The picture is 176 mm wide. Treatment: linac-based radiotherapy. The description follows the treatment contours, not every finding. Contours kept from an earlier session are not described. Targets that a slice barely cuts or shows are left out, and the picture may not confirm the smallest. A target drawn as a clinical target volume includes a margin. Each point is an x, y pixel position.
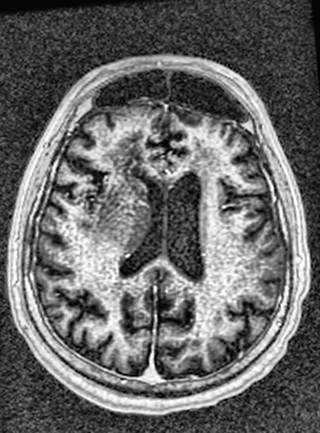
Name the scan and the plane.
Planning MRI of the brain, T1, transverse image.
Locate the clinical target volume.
There is a clinical target volume on the right, 71 x 38 mm, at (120, 217).